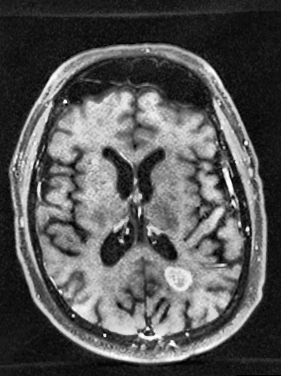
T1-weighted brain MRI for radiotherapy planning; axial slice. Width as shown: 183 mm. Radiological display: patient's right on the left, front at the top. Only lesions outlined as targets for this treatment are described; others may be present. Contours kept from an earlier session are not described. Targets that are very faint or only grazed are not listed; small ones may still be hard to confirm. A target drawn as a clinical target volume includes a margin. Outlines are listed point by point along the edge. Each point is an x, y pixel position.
- A metastasis in the left parietal lobe measures 20 x 16 mm; position: outline 168,266 182,267 190,271 192,284 185,292 175,291 167,283 164,270.